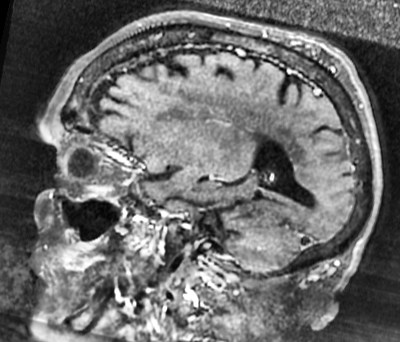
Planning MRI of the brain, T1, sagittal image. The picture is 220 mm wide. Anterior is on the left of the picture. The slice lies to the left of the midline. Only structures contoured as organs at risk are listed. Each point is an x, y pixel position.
{"left eye": "(76, 160)"}